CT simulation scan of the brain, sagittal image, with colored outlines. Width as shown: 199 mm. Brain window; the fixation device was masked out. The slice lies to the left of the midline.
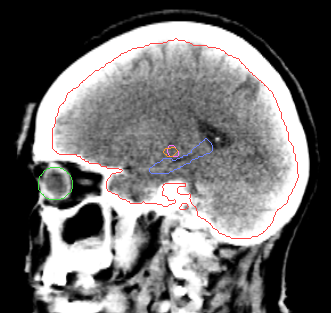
- Magenta: the planning risk volume of the brainstem, which adds a margin to it.
- Green: the left eye.
- Orange: the left optic tract.
- Red: the brain.
- Blue: the hippocampus.